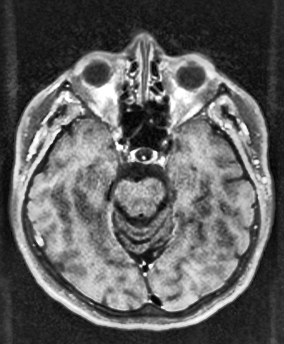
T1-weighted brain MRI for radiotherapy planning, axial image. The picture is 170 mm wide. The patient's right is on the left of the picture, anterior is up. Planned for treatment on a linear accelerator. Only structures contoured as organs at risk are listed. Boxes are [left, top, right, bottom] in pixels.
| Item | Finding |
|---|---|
| Brainstem | box [116, 177, 169, 220] |
| Right eye | box [77, 53, 116, 91] |
| Left eye | box [171, 55, 213, 97] |